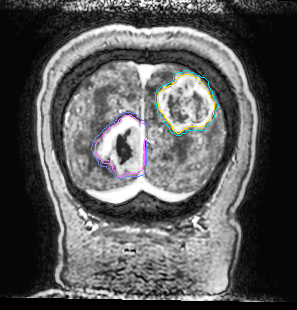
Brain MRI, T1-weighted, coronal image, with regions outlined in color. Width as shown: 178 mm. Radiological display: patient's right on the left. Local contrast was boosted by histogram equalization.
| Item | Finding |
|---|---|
| Magenta | the gross tumor volume (GTV) of a metastasis in the right parieto-occipital region |
| Orange | the combined planning target volume of several targets |
| Cyan | the planning target volume (PTV) |
| Yellow | the gross tumor volume (GTV) of a metastasis in the left parietal lobe |
| Blue | the planning target volume (PTV) |